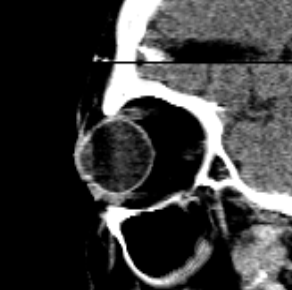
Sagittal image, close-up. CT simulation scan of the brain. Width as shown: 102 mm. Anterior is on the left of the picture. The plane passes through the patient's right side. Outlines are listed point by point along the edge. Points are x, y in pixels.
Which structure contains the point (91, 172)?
The right lens.
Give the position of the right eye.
outline 110,123 138,129 154,156 147,189 121,202 93,195 77,172 83,137
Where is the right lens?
outline 92,160 98,169 98,181 95,184 89,184 85,177 85,163